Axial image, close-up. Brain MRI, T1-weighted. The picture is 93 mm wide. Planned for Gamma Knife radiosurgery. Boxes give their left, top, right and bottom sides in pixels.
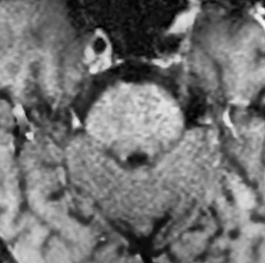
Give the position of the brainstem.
box left=87, top=78, right=185, bottom=157